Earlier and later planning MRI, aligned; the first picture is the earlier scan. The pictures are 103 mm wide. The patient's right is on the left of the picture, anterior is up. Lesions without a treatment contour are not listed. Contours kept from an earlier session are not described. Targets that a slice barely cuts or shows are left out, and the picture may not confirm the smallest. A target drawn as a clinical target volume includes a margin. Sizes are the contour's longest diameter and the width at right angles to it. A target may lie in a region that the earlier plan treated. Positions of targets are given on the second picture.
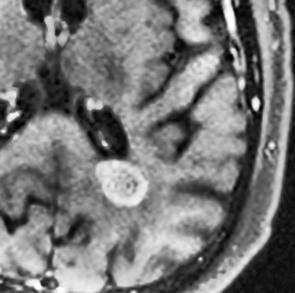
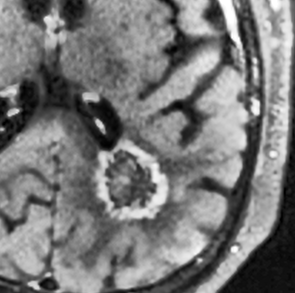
{"target 1": "outlined again, in the left periventricular region, 30 x 28 mm; 2.8 mL earlier, 8.5 mL now"}